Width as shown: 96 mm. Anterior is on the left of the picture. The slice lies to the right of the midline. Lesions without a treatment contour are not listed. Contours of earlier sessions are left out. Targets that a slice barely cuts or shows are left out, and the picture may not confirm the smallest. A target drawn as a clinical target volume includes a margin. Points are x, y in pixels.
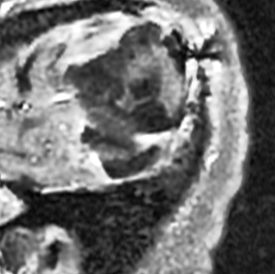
T1-weighted MRI of the head, sagittal image, close-up. A resection cavity in the right temporal region measures 60 x 49 mm; position: (124, 119).